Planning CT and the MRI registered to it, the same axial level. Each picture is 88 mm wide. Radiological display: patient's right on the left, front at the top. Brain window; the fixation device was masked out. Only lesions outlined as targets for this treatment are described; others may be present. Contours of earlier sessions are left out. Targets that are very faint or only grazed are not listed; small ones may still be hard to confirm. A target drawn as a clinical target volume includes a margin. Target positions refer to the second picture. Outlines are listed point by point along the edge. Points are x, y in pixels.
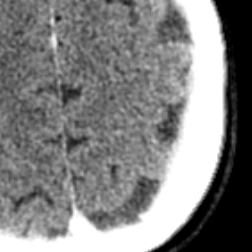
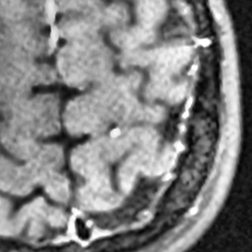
Findings: A metastasis in the left frontal lobe, 5 mm: outline 115,126 123,130 123,135 119,139 114,139 110,135 110,131.